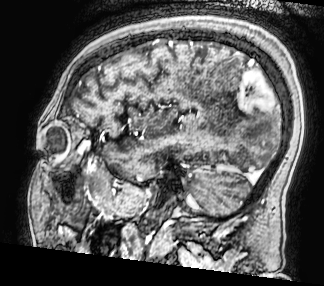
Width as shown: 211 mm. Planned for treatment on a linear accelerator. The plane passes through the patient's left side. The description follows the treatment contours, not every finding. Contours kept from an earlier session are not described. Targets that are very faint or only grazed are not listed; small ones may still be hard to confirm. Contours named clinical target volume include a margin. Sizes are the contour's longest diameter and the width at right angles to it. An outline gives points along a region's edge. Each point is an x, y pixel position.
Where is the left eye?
outline (49, 126) (64, 126) (72, 133) (73, 150) (62, 160) (49, 160) (41, 154) (39, 138)
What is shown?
Sagittal image. Planning MRI of the brain, T1.
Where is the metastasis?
A metastasis in the left parietal lobe, 29 x 25 mm: outline (251, 70) (261, 72) (276, 104) (267, 111) (260, 109) (248, 114) (240, 108) (239, 93) (244, 73).